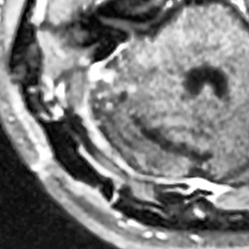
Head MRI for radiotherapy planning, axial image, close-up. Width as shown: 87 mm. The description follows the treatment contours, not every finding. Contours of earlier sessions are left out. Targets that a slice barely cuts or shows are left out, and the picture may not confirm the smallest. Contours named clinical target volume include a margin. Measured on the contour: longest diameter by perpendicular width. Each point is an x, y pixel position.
There is a clinical target volume around a surgical cavity in the right cerebellar hemisphere, 38 x 20 mm, at (108, 82).